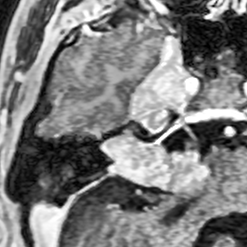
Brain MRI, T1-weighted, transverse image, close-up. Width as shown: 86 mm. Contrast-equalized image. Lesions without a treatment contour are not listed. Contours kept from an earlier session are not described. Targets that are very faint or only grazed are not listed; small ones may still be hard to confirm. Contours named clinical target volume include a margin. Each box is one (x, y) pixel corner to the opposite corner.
A tumor on the right, 54 x 38 mm: box (103, 40) to (209, 195).